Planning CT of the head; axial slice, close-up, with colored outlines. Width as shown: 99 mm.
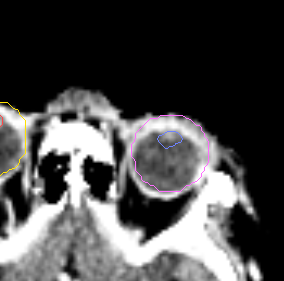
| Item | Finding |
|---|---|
| Yellow | the right eye |
| Red | the right lens |
| Blue | the left lens |
| Magenta | the left eye |